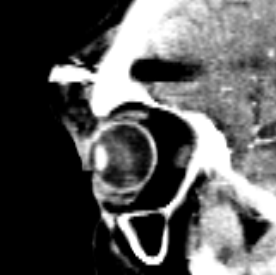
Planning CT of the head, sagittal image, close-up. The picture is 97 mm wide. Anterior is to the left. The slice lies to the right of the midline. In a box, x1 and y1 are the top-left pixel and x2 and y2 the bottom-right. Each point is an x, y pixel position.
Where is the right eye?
box x1=75 y1=119 x2=156 y2=199
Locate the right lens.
box x1=89 y1=159 x2=99 y2=174
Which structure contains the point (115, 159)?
The right eye.